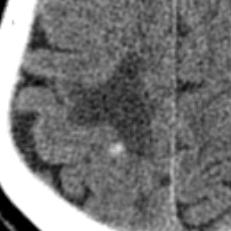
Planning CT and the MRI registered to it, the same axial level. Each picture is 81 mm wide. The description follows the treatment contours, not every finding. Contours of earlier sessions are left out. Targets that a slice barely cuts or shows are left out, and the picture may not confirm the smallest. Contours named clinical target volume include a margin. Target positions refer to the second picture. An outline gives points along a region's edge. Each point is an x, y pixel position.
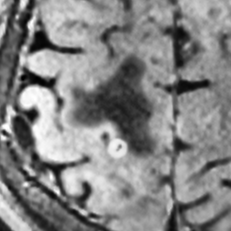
- A metastasis in the right frontoparietal region measures 7 mm; position: outline 112,141 123,141 127,146 127,152 121,157 114,157 110,153.